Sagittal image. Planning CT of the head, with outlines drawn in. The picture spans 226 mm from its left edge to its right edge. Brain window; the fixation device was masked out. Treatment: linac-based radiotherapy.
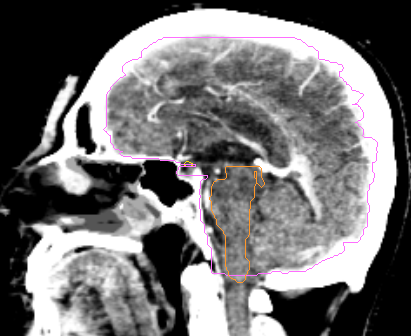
- Yellow: the optic chiasm.
- Magenta: the brain.
- Orange: the brainstem.